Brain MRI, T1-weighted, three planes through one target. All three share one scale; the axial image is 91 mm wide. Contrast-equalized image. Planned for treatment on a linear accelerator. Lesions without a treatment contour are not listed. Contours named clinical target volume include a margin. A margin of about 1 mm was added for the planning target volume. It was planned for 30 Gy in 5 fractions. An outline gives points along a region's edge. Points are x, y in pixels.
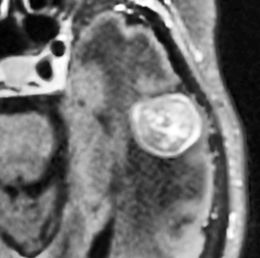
Axial: 24 mm across and 22 mm from front to back.
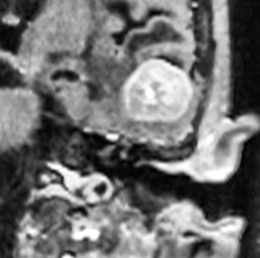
Coronal: 25 mm wide and 22 mm high.
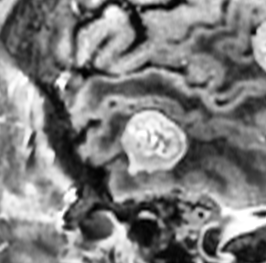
Sagittal: 22 mm from front to back and 22 mm high, outline (136, 112) (161, 112) (185, 135) (185, 158) (164, 175) (158, 169) (151, 175) (146, 169) (129, 175) (130, 160) (123, 141).
The metastasis in the left temporal lobe measures 26 mm from side to side, 23 mm from front to back and 22 mm in height, with a volume of 6.1 mL.